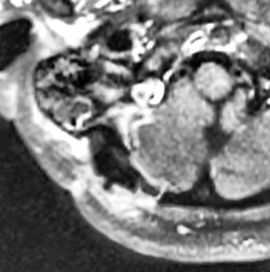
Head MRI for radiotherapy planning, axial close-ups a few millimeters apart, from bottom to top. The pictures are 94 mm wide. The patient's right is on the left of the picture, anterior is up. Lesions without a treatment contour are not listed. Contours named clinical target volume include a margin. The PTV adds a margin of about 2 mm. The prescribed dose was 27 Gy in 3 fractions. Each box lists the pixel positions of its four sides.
Axial: 16 mm across and 18 mm from front to back, box left=107, top=103, right=154, bottom=154.
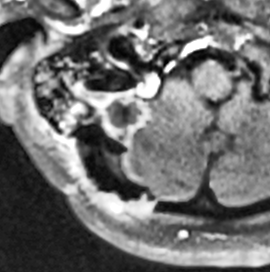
Axial: 18 mm across and 20 mm from front to back, box left=97, top=89, right=150, bottom=146.
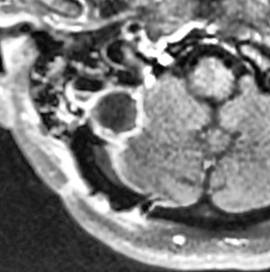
Axial: 23 mm across and 23 mm from front to back, box left=83, top=85, right=148, bottom=152.
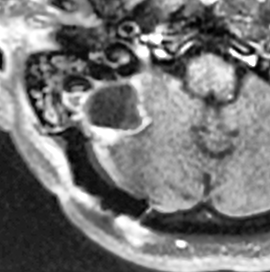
Axial: 31 mm across and 33 mm from front to back, box left=64, top=74, right=152, bottom=170.
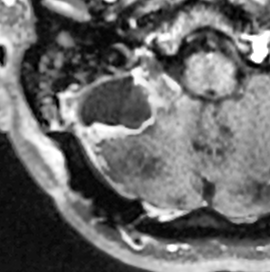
Axial: 39 mm across and 38 mm from front to back, box left=58, top=66, right=170, bottom=175.
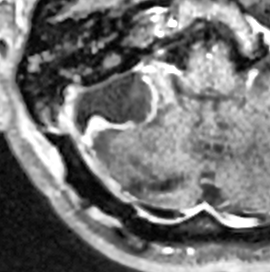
Axial: 35 mm across and 39 mm from front to back, box left=60, top=66, right=160, bottom=177.
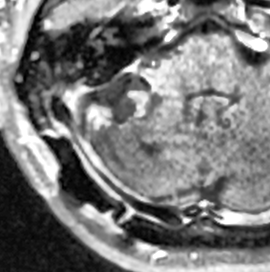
Axial: 35 mm across and 37 mm from front to back.
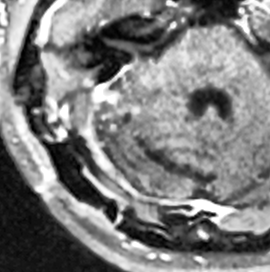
Axial: 22 mm across and 36 mm from front to back.
- The clinical target volume around a surgical cavity in the right cerebellar hemisphere measures 39 mm from side to side, 40 mm from front to back and 28 mm in height, with a volume of 11.9 mL.
- The brainstem is 6 mm away.